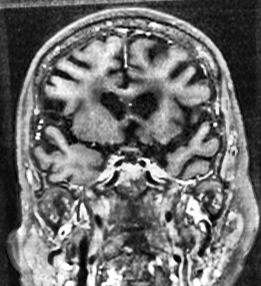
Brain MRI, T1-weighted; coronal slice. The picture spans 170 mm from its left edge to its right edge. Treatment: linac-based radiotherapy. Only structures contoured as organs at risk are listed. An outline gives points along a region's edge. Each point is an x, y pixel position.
The optic chiasm is at outline (121, 149) (134, 149) (138, 152) (137, 155) (123, 154).